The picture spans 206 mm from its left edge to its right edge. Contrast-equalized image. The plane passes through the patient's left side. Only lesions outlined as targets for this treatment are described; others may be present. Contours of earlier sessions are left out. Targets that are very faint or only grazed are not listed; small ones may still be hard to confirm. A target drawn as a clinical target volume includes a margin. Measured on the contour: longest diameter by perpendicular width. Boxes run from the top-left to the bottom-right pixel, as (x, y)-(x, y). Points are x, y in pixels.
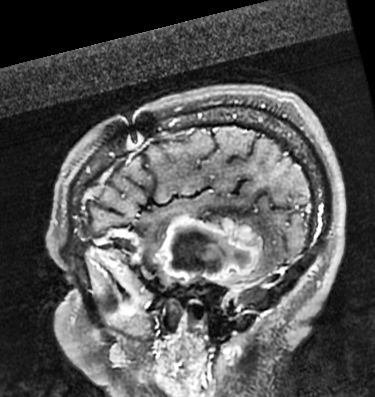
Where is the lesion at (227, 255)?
In the left temporal lobe, a clinical target volume of 62 x 41 mm.
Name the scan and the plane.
Sagittal image. Brain MRI, T1-weighted.